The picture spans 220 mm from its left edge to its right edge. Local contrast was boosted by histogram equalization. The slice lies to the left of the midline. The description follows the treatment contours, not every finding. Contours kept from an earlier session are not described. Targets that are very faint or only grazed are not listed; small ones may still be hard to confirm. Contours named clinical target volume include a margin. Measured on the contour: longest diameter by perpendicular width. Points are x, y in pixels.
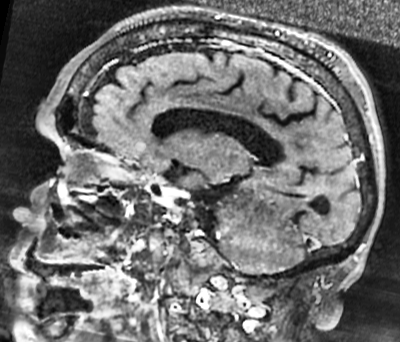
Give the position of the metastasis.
A metastasis in the left frontal lobe measures 7 x 5 mm; position: (141, 145).
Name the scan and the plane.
Sagittal image. Brain MRI, T1-weighted.